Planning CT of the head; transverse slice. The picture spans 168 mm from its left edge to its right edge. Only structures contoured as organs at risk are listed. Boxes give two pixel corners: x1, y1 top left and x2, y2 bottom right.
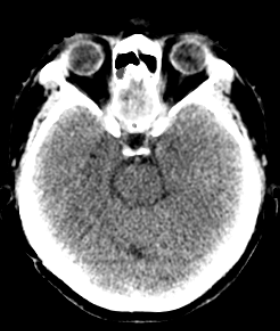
- Position of the right eye: box x1=66 y1=40 x2=100 y2=74.
- Position of the left eye: box x1=171 y1=37 x2=206 y2=73.
- The optic chiasm appears in 2 pieces: box x1=117 y1=121 x2=126 y2=129; box x1=151 y1=116 x2=158 y2=124.
- The brainstem is at box x1=115 y1=163 x2=164 y2=206.